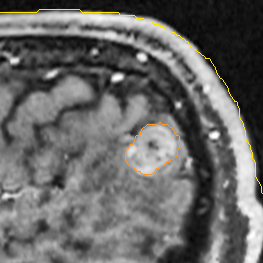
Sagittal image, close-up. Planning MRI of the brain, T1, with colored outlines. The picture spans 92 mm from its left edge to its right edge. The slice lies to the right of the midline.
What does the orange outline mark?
The gross tumor volume (GTV) of a metastasis in the right parietal lobe.
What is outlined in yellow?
The external contour of the head.